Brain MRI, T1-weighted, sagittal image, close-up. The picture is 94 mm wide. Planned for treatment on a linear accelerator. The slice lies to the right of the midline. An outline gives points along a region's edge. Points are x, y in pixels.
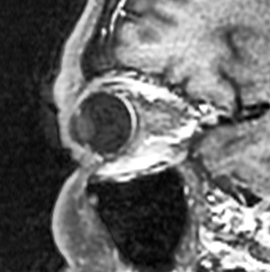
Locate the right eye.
outline 99,84 126,95 139,116 135,142 112,160 84,157 65,136 67,108
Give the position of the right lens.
outline 82,116 91,122 91,139 84,139 80,134 79,122
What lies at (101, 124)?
The right eye.